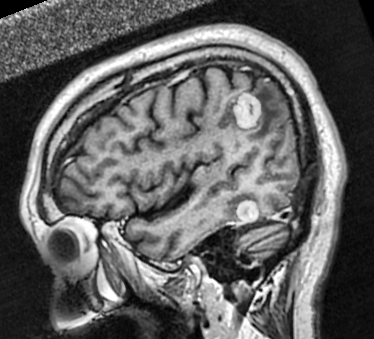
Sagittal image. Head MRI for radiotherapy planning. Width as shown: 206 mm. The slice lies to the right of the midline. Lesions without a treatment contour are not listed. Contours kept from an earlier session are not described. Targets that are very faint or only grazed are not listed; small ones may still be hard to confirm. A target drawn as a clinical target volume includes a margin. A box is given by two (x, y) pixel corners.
{"target 1": "metastasis in the right posterior parietal lobe, 20 x 15 mm, box (234, 94)-(261, 129)", "target 2": "metastasis in the right deep temporal lobe, 13 mm, box (236, 202)-(258, 225)"}